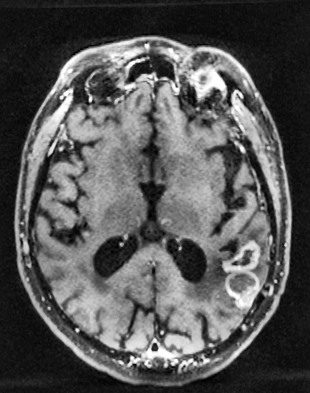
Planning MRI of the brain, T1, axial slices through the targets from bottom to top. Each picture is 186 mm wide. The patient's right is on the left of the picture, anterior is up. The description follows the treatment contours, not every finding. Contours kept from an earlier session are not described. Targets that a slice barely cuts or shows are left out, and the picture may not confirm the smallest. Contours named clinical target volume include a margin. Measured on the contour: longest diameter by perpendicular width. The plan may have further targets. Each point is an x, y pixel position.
In the left parietal lobe, a metastasis of 18 x 12 mm.
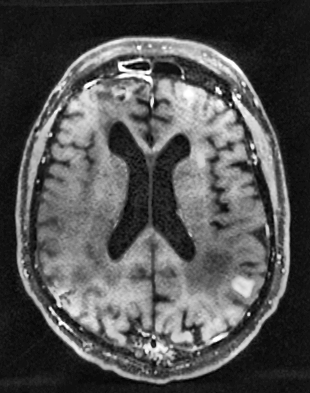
A metastasis in the left internal capsule, 9 x 5 mm: (200, 157).
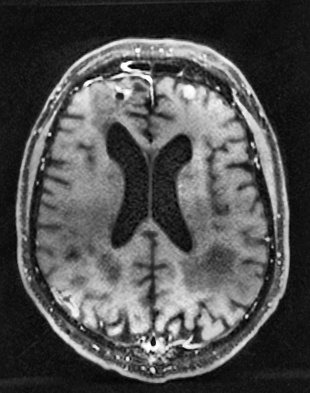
There is a metastasis in the left frontal lobe, 9 mm.
Three targets were outlined, 1.9 mL in all. Largest target: metastasis in the left parietal lobe, 1.6 mL.